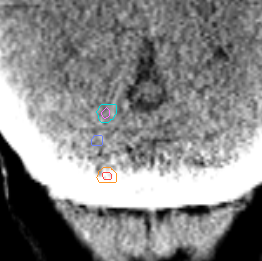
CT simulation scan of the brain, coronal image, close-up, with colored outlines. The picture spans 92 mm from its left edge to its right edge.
- Blue: the gross tumor volume (GTV) of a metastasis in the right cerebellar hemisphere.
- Magenta: the gross tumor volume (GTV) of a metastasis in the right cerebellar hemisphere.
- Cyan: the planning target volume (PTV).
- Red: the gross tumor volume (GTV) of a metastasis in the right cerebellar hemisphere.
- Orange: the planning target volume (PTV).